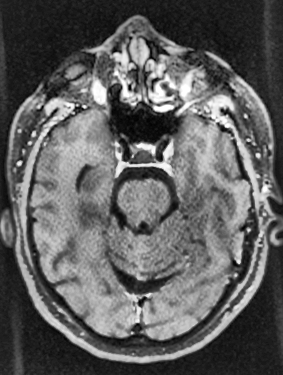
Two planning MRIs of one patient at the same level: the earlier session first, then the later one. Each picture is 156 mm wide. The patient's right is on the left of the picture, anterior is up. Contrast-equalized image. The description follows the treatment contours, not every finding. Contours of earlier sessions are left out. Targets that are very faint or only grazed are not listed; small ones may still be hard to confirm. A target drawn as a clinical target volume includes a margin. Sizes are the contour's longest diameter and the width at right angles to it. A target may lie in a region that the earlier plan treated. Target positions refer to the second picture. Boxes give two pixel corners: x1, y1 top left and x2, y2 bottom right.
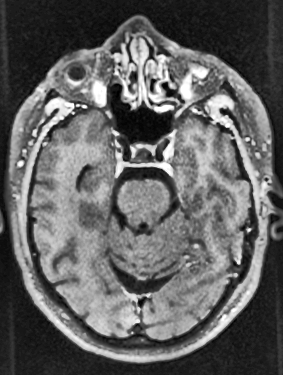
Findings: New target on the later scan: a metastasis on the left, 2 mm, position box x1=195 y1=242 x2=199 y2=246. The earlier plan had no target at this site.